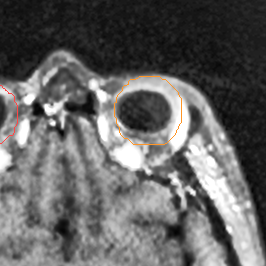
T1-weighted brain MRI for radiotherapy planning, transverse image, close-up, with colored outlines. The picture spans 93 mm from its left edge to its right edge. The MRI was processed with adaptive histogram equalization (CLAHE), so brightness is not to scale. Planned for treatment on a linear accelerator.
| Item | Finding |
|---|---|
| Red | the right eye |
| Orange | the left eye |